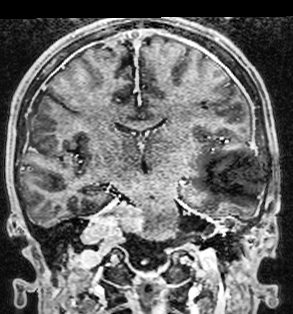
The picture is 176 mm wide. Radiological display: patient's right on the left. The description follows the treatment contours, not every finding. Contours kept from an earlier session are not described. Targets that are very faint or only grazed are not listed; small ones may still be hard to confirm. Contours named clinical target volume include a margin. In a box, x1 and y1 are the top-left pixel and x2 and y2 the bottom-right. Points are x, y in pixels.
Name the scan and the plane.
T1-weighted MRI of the head, coronal image.
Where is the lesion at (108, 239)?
A tumor on the right measures 50 x 34 mm.
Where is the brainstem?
box x1=111 y1=168 x2=180 y2=241